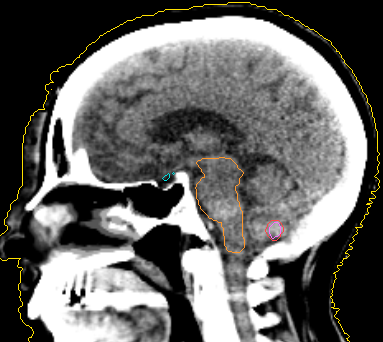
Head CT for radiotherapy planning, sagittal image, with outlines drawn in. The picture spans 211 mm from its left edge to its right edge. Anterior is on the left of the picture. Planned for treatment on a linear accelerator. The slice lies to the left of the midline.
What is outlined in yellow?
The external contour of the head.
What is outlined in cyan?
The optic chiasm.
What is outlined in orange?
The brainstem.
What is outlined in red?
The planning target volume (PTV).
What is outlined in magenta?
The gross tumor volume (GTV) of a metastasis in the left cerebellar hemisphere.